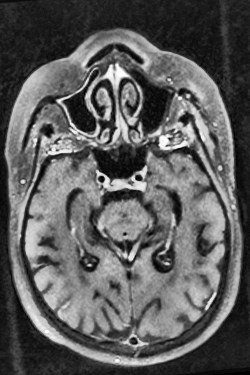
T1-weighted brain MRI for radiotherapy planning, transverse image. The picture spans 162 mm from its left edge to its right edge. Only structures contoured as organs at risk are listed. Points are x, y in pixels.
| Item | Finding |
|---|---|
| Brainstem | (123, 220) |